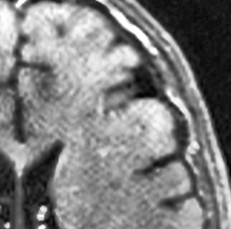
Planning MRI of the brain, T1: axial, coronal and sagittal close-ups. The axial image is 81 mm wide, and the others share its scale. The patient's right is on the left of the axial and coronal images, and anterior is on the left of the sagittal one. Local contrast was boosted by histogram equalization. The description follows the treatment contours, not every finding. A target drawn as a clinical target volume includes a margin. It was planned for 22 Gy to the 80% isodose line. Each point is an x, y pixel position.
Axial: 3 mm across and 3 mm from front to back, (104, 153).
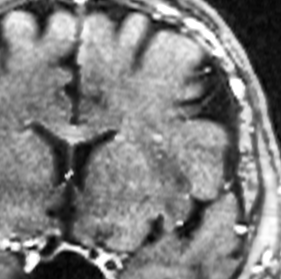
Coronal: 3 mm wide and 2 mm high, (159, 136).
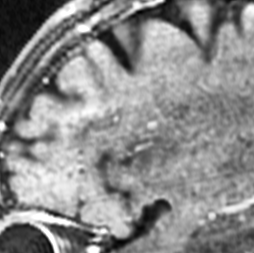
Sagittal: 3 mm from front to back and 2 mm high, (151, 123).
- Target: a metastasis in the left frontal lobe, 3 x 3 x 2 mm (transverse, anteroposterior, craniocaudal), 0.008 mL.